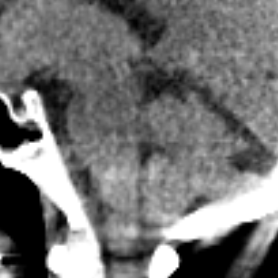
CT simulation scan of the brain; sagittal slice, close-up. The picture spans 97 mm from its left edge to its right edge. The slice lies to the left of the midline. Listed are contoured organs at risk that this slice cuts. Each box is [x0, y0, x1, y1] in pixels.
Left optic nerve: box [2, 90, 12, 96]. Brainstem: box [57, 65, 143, 228].